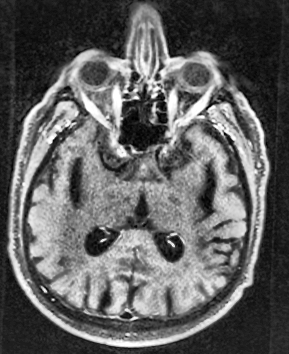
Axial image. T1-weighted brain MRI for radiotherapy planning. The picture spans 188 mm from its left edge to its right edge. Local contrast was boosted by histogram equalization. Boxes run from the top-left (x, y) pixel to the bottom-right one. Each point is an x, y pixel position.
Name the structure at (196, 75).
The left eye.
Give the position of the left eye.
box (179, 56) to (215, 95)
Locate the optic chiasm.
box (124, 154) to (167, 180)